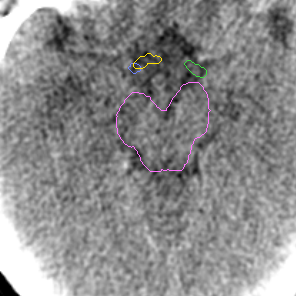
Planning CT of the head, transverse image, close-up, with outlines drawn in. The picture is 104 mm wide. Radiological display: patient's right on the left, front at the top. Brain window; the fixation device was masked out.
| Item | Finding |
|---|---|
| Magenta | the brainstem |
| Blue | the right optic tract |
| Yellow | the optic chiasm |
| Green | the left optic tract |